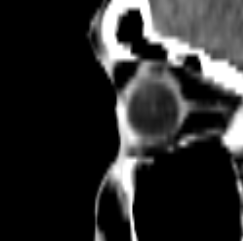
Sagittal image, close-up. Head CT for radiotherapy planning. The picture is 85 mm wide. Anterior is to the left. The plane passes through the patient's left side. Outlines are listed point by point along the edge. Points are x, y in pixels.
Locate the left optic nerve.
outline 221,112 233,112 234,116 233,118 221,118